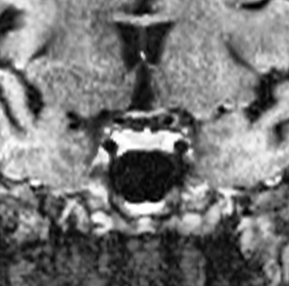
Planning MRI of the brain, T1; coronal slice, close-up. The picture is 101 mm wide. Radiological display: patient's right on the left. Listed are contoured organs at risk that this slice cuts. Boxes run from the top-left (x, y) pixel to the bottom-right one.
Findings: Optic chiasm: box (123, 112) to (161, 124).